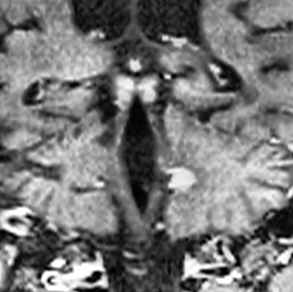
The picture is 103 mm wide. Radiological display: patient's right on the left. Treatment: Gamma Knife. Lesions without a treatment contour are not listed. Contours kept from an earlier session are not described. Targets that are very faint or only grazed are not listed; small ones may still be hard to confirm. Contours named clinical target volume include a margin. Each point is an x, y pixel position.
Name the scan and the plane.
T1-weighted brain MRI for radiotherapy planning, coronal image, close-up.
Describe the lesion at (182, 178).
In the left cerebellar hemisphere, a tumor of 11 x 8 mm.